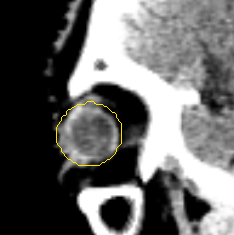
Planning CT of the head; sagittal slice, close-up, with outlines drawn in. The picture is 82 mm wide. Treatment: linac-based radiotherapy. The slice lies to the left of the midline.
{"yellow": "the left eye"}